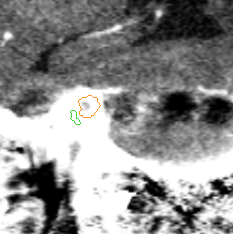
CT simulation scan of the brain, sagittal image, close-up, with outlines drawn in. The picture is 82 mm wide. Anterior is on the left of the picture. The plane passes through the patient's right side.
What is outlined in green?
The right cochlea.
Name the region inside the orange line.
The gross tumor volume (GTV) of a tumor in the region of the right internal auditory canal and cerebellopontine angle.